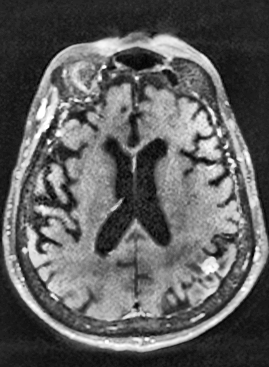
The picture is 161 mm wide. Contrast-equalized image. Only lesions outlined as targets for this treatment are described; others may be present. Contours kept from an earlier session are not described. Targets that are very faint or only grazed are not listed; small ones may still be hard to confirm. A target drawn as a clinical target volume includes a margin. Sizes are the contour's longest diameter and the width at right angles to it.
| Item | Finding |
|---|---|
| Study | T1-weighted MRI of the head, transverse image |
| Target | metastasis in the left parietal lobe, 15 x 11 mm |